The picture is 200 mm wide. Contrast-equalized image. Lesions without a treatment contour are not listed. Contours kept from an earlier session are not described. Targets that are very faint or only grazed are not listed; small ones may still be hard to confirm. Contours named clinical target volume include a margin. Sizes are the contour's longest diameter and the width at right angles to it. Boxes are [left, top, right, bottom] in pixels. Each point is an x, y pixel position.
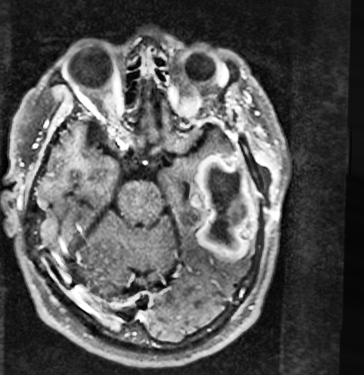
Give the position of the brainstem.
box [117, 181, 164, 225]
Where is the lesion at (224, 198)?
A clinical target volume of 62 x 40 mm lies in the left temporal lobe.
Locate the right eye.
box [69, 39, 116, 86]
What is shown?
Brain MRI, T1-weighted, transverse image.